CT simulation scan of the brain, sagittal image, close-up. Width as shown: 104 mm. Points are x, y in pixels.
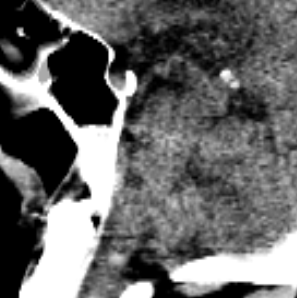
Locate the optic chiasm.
(132, 50)
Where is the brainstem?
(172, 119)
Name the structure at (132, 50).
The optic chiasm.